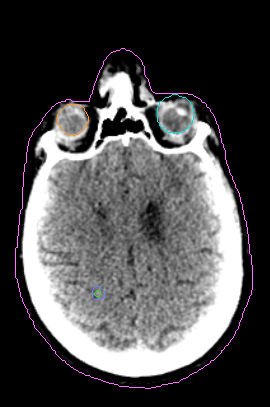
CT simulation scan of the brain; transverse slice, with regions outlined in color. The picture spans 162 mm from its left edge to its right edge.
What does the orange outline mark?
The right eye.
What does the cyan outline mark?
The left eye.
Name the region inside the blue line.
The planning target volume (PTV).
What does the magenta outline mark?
The external contour of the head.
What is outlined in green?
The gross tumor volume (GTV) of a metastasis in the right precentral gyrus.